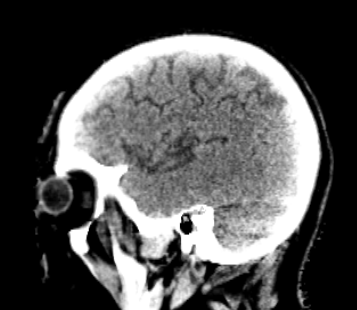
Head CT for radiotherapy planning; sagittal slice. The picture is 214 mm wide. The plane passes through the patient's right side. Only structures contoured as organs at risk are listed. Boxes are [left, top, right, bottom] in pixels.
The right eye is at box [33, 176, 76, 220].